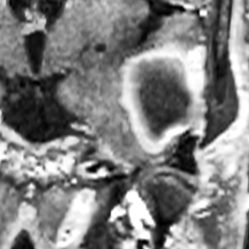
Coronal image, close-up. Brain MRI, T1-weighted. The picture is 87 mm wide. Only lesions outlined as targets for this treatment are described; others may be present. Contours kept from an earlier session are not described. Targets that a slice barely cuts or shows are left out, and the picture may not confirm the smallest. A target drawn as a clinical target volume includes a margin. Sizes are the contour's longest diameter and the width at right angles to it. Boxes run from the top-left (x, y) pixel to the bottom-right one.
- A clinical target volume in the left temporal lobe measures 42 x 35 mm; position: box (120, 47) to (216, 156).
- The left optic tract is at box (61, 67) to (72, 79).